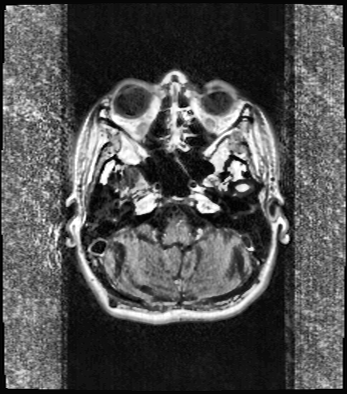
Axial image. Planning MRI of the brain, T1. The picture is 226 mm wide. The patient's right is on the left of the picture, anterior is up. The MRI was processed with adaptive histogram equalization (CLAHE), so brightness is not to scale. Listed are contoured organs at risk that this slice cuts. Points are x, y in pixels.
Findings: The left eye is at (217, 101). Right lens: (131, 88). Position of the left lens: (216, 91). Position of the right eye: (131, 101). Position of the brainstem: (177, 230).